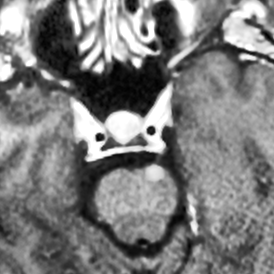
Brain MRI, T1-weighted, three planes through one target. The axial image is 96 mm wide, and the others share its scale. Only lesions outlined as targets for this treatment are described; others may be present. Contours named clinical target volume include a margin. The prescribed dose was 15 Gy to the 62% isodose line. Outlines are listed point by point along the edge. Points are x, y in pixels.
Axial: 6 mm across and 6 mm from front to back, outline 152,164 158,164 164,170 164,176 160,180 154,181 148,176 148,168.
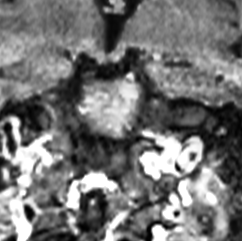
Coronal: 6 mm wide and 5 mm high, outline 123,85 133,85 137,90 137,98 122,96.
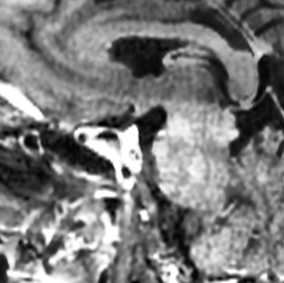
Sagittal: 6 mm from front to back and 5 mm high, outline 153,143 165,143 169,147 167,154 165,156 152,154.
The metastasis in the brainstem measures 6 mm from side to side, 6 mm from front to back and 5 mm in height, with a volume of 0.09 mL.